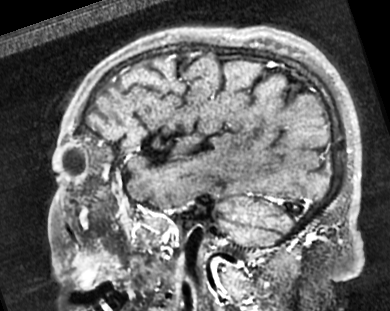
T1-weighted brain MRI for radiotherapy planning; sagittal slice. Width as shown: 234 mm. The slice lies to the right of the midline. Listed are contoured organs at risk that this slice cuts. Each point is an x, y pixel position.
Position of the right eye: (69, 164).